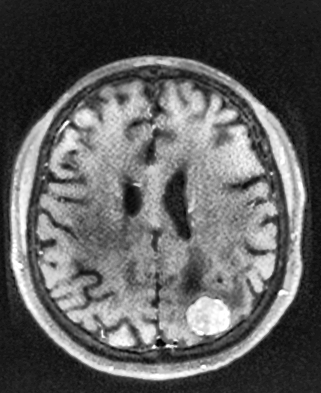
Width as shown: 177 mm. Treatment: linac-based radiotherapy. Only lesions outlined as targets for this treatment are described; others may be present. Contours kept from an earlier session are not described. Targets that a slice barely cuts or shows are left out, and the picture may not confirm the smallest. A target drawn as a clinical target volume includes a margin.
T1-weighted MRI of the head; transverse slice. A metastasis of 24 x 22 mm lies in the left precuneus.